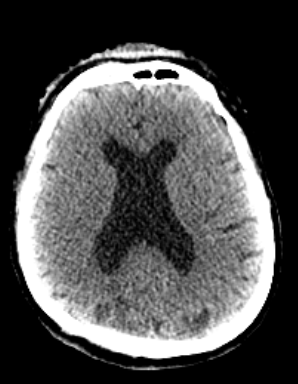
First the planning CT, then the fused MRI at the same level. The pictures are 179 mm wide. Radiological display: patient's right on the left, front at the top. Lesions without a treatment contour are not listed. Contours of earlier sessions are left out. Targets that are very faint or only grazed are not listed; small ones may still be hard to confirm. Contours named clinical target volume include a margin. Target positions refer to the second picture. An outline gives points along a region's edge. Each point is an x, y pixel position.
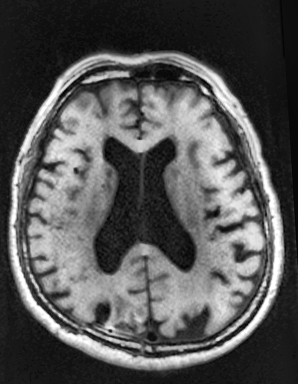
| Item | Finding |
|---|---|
| Target | metastasis in the right parieto-occipital region, 18 x 17 mm, outline 130,308 139,309 139,314 143,315 146,319 146,330 138,335 129,335 117,330 117,321 |